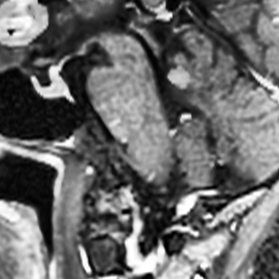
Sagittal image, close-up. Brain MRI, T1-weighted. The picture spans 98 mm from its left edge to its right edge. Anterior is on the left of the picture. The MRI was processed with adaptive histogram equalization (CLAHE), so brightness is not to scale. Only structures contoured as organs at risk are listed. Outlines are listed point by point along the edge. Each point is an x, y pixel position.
Findings: Position of the optic chiasm: outline (44, 51) (55, 51) (54, 53) (51, 53) (49, 55) (46, 55) (43, 58) (43, 59) (41, 60) (33, 60) (32, 59) (32, 57) (34, 57) (39, 53) (43, 53).